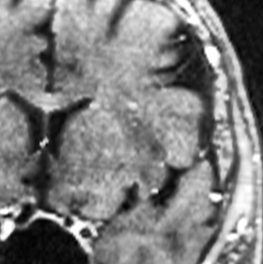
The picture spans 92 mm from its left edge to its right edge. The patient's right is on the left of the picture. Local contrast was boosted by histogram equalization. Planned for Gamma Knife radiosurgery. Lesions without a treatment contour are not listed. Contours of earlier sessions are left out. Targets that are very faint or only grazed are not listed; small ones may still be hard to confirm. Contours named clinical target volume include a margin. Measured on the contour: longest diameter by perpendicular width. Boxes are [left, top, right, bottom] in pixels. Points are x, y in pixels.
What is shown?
Planning MRI of the brain, T1, coronal image, close-up.
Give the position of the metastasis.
A metastasis in the left frontal lobe, 3 mm: box [130, 102, 139, 107].